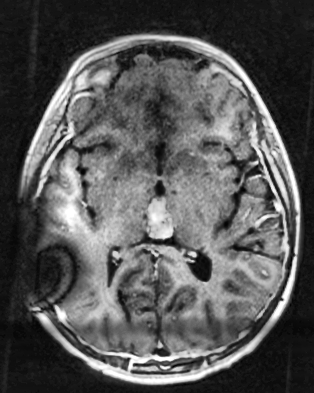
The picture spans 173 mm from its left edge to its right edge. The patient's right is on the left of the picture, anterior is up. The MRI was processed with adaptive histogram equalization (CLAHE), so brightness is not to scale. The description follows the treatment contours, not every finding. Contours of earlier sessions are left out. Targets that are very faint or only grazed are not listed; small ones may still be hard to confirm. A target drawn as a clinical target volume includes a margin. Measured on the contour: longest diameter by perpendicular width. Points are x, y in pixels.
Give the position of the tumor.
A tumor in or next to the ventricles, 23 x 15 mm: (160, 226).
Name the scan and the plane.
Planning MRI of the brain, axial image.